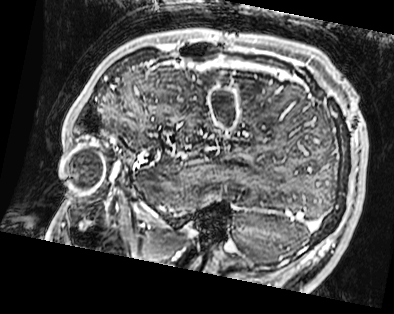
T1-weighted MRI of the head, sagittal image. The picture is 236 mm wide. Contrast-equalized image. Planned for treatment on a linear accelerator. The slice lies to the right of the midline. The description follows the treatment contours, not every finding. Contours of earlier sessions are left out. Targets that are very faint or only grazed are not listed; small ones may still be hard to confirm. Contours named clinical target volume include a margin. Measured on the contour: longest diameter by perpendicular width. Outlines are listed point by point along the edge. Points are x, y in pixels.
- There is a tumor in the right frontoparietal region, 46 x 38 mm, at outline 226,69 251,69 262,75 268,86 267,95 253,103 248,126 237,132 219,132 201,120 205,111 203,82.